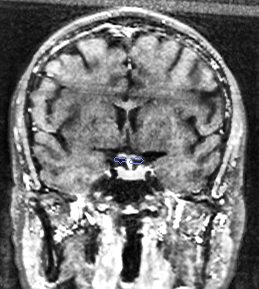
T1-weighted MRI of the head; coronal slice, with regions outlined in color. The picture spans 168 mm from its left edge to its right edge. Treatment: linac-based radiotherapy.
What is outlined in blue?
The optic chiasm.